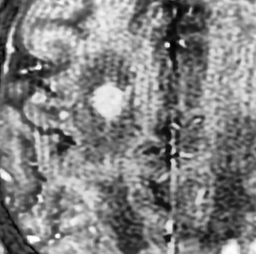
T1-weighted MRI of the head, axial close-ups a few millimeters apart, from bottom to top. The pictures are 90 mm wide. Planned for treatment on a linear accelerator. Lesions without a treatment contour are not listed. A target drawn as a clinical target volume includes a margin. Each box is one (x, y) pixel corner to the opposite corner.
Axial: 12 mm across and 11 mm from front to back, box (93, 85) to (127, 117).
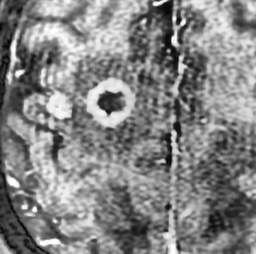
Axial: 17 mm across and 17 mm from front to back, box (87, 79) to (134, 127).
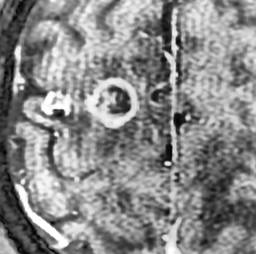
Axial: 18 mm across and 17 mm from front to back, box (87, 79) to (138, 127).
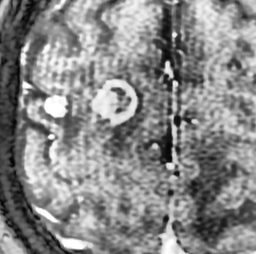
Axial: 16 mm across and 15 mm from front to back, box (91, 79) to (136, 123).
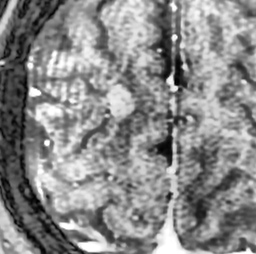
Axial: 8 mm across and 8 mm from front to back, box (105, 89) to (129, 113).
- Target: a metastasis in the right frontal lobe, 18 x 17 x 17 mm (transverse, anteroposterior, craniocaudal), 2.2 mL.